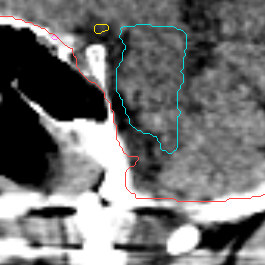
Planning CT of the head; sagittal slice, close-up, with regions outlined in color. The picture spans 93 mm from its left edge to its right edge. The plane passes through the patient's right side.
{"magenta": "the right optic nerve", "red": "the brain", "yellow": "the right optic tract", "cyan": "the brainstem"}